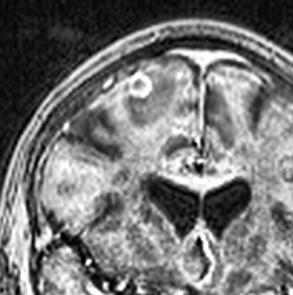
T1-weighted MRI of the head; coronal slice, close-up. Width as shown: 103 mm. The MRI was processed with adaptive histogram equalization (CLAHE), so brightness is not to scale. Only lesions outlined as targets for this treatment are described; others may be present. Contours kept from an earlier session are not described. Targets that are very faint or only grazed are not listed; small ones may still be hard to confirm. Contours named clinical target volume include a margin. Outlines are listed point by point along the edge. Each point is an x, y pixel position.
Findings: A metastasis in the right frontal lobe measures 16 x 12 mm; position: outline (128, 70) (142, 70) (150, 80) (150, 86) (134, 105) (124, 105) (118, 99) (109, 99) (111, 91) (117, 88) (117, 77) (124, 76).
Impression: Metastasis in the right frontal lobe.